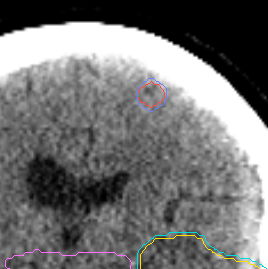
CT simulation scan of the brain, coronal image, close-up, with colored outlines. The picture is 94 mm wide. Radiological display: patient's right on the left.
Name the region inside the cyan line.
The planning target volume (PTV).
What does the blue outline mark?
The combined planning target volume of several targets.
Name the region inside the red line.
The gross tumor volume (GTV) of a metastasis in the left parietal lobe.
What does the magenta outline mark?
The planning risk volume of the brainstem, which adds a margin to it.
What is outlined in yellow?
The clinical target volume in the left temporal lobe.